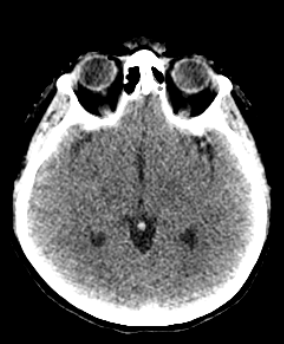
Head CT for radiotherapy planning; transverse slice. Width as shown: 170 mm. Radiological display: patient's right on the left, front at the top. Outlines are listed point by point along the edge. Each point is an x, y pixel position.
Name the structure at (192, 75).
The left eye.
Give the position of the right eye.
outline (92, 53) (107, 55) (116, 67) (115, 80) (101, 92) (87, 89) (78, 78) (80, 60)
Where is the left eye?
outline (185, 57) (202, 58) (211, 69) (210, 85) (195, 97) (178, 91) (171, 80) (177, 61)